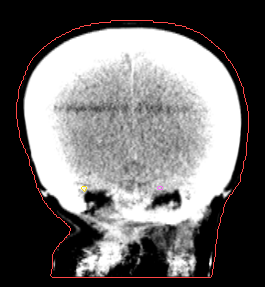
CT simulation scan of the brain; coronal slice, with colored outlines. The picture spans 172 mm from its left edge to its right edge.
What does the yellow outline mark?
The prescription isodose surface of an earlier Gamma Knife session (20 Gy, 85% line).
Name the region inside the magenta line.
The gross tumor volume (GTV) of a metastasis in the left cerebellar hemisphere.
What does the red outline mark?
The external contour of the head.